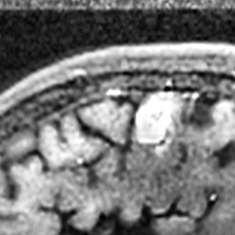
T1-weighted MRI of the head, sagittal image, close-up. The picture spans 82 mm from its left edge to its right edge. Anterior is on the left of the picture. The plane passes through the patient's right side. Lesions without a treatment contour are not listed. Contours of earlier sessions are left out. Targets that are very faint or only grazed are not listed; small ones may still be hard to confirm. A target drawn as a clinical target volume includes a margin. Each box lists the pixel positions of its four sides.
Findings: A metastasis in the right frontal lobe, 18 x 14 mm: box left=137, top=99, right=175, bottom=150.
Impression: Metastasis in the right frontal lobe.